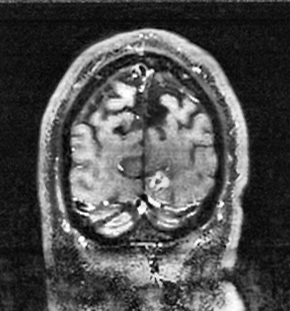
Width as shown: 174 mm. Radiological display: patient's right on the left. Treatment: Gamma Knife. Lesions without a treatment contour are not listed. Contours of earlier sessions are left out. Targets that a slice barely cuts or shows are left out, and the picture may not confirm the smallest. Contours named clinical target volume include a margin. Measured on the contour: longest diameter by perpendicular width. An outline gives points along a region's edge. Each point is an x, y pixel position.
- Planning MRI of the brain, T1, coronal image.
- A metastasis on the left measures 14 x 13 mm; position: outline 158,170 167,170 168,176 170,177 170,185 162,191 153,190 150,187 151,182 148,178.